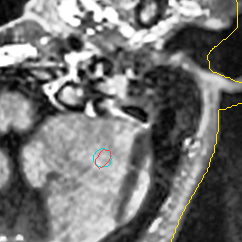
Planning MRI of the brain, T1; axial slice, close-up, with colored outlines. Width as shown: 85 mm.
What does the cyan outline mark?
The prescription isodose surface of an earlier Gamma Knife session (20 Gy, 95% line).
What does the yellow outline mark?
The external contour of the head.
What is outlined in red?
The contour of a metastasis in the left cerebellar hemisphere, treated in an earlier session.